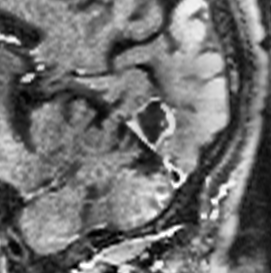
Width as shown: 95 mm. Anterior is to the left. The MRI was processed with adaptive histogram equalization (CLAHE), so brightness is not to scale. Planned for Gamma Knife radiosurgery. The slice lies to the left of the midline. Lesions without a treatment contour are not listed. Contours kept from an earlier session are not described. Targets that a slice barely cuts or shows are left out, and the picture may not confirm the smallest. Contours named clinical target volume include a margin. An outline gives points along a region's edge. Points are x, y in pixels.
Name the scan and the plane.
Sagittal image, close-up. Planning MRI of the brain, T1.
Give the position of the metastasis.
A metastasis on the left, 18 mm: outline 148,98 166,100 173,109 176,109 176,128 173,136 158,150 146,147 146,144 127,125 129,114.